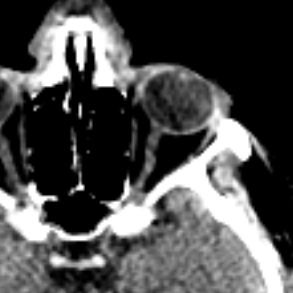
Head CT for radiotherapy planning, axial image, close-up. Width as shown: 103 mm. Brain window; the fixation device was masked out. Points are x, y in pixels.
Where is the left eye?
(180, 100)
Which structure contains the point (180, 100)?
The left eye.
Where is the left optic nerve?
(138, 182)